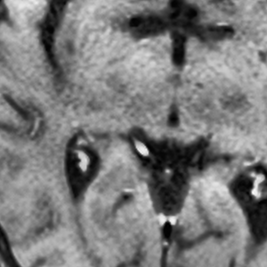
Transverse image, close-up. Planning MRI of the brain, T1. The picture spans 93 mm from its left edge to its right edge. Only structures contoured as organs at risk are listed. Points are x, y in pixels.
Findings: Brainstem: (207, 98).